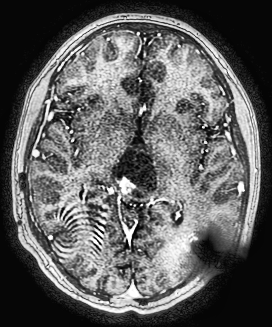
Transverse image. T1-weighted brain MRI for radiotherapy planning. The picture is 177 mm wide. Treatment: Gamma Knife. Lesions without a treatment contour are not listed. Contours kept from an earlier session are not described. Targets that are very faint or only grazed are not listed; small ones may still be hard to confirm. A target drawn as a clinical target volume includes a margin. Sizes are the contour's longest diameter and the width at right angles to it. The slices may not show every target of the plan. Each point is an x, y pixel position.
A tumor on the right, 14 x 13 mm: (126, 187).
{"targets": "1", "target": "tumor on the right, 12 x 15 x 14 mm, 0.74 mL"}